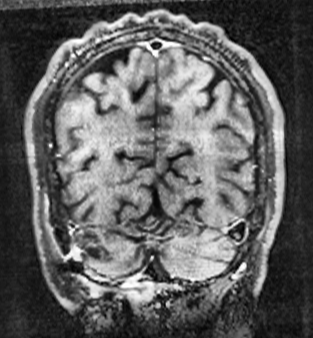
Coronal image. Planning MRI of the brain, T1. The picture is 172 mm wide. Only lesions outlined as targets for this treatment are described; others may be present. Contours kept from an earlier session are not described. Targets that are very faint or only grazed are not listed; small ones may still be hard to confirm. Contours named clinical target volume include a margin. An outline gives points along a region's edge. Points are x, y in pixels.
- There is a resection cavity in the right cerebellar hemisphere, 29 x 23 mm, at outline 79,231 96,231 98,235 110,238 111,249 118,257 118,264 101,275 90,275 85,271 78,258 72,257 70,250 72,238.